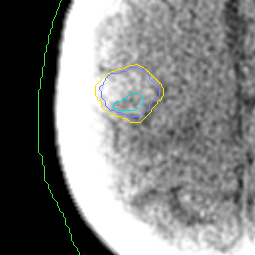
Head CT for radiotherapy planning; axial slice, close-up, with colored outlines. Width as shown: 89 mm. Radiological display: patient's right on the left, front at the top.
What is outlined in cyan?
A hemorrhage in the postcentral gyrus.
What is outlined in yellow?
The combined planning target volume of several targets.
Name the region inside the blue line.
The gross tumor volume (GTV) of a metastasis in the right frontal lobe.
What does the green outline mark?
The external contour of the head.